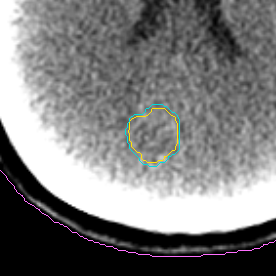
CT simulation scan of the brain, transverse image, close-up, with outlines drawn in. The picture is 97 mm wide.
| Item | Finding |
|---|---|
| Yellow | the gross tumor volume (GTV) of a metastasis on the right |
| Cyan | the combined planning target volume of several targets |
| Magenta | the external contour of the head |